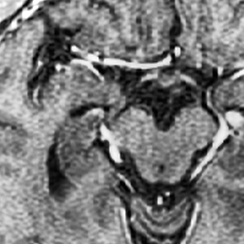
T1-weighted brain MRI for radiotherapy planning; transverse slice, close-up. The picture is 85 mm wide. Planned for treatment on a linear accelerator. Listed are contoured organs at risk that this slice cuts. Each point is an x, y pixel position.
- Position of the brainstem: (161, 150).
- Right optic tract: (139, 86).
- Left optic tract: (202, 88).